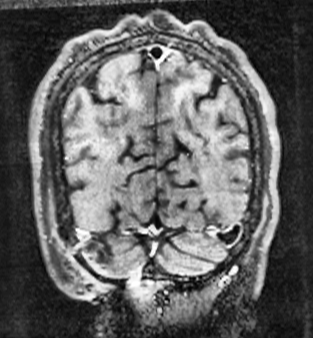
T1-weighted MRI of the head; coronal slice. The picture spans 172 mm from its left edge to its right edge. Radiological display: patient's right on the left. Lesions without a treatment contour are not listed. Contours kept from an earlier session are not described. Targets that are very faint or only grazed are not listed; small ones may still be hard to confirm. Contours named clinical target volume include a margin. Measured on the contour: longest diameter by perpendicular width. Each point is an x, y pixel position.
A resection cavity in the right cerebellar hemisphere measures 28 x 24 mm; position: (100, 251).